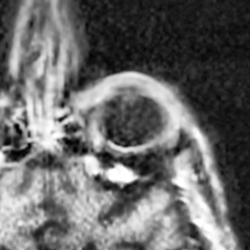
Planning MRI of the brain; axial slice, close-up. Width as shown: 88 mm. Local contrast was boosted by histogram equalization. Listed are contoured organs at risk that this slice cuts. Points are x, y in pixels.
{"left eye": "(129, 121)"}